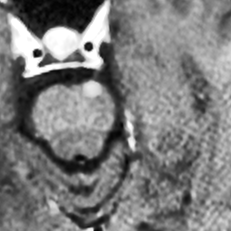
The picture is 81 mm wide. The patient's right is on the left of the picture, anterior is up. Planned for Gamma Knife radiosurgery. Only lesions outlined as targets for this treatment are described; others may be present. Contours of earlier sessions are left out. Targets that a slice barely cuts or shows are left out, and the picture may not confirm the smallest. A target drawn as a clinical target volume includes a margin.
Findings: T1-weighted MRI of the head; axial slice, close-up. There is a metastasis in the brainstem, 6 mm.
Impression: Metastasis in the brainstem.